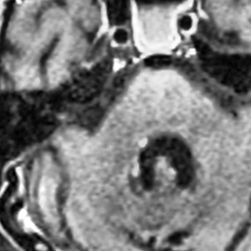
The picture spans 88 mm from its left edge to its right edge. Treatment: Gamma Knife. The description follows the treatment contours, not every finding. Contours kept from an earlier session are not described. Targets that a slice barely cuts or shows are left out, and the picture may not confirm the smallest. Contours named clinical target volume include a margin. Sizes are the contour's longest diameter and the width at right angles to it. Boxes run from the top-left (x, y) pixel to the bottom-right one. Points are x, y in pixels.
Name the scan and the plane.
Planning MRI of the brain; transverse slice, close-up.
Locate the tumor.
There is a tumor in the right posterior fossa, 8 x 4 mm, at box (130, 151) to (139, 173); box (139, 135) to (148, 144).